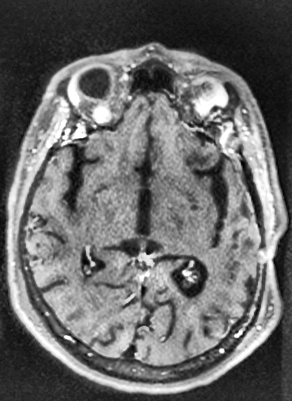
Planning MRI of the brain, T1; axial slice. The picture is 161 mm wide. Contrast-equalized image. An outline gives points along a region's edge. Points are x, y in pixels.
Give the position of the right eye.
outline 95,66 109,68 114,90 108,98 91,103 79,94 78,78 84,69